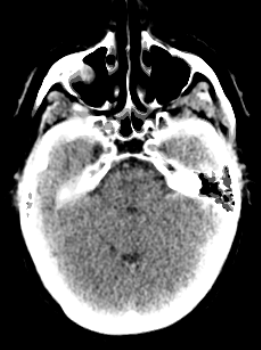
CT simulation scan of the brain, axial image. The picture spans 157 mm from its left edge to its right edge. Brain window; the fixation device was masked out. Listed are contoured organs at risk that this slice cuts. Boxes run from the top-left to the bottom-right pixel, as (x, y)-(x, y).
The brainstem is at box (102, 165)-(158, 207).